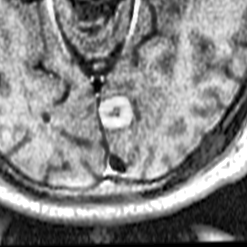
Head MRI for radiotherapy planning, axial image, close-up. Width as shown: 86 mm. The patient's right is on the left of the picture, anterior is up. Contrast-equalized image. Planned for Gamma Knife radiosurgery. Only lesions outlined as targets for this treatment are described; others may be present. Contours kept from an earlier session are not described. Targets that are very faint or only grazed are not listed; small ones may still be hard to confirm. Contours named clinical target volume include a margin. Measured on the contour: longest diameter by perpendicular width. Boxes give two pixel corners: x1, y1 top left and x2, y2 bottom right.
- A metastasis in the left occipital lobe measures 12 x 11 mm; position: box x1=98 y1=97 x2=130 y2=126.